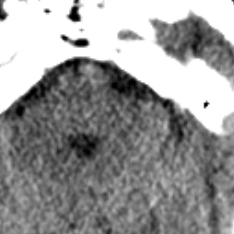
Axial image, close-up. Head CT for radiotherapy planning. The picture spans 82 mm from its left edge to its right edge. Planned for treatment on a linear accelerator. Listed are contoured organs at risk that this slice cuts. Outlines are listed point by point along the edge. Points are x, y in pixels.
{"brainstem": "outline (64, 77) (91, 77) (111, 84) (123, 98) (123, 121) (110, 130) (87, 127) (53, 134) (42, 119) (40, 98)"}